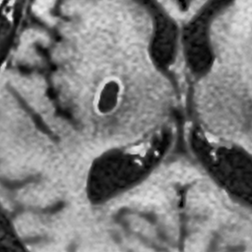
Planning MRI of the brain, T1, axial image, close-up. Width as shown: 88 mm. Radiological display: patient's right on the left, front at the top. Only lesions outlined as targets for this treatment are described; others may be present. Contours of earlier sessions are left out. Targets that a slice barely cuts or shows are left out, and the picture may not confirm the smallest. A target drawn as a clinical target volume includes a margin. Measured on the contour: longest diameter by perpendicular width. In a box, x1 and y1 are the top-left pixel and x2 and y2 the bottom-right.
There is a metastasis in the right thalamus, 14 x 11 mm, at box x1=94 y1=77 x2=125 y2=115.